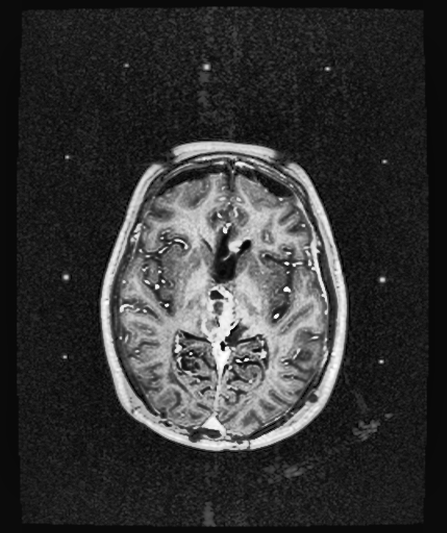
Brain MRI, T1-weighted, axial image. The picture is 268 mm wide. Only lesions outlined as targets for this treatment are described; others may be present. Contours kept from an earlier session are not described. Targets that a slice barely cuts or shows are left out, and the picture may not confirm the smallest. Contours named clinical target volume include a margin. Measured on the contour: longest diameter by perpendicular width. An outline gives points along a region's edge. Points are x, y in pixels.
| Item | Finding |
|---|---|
| Target | tumor, 34 x 23 mm, outline (216, 284) (224, 285) (233, 295) (233, 308) (240, 320) (226, 339) (212, 340) (200, 331) (200, 323) (209, 315) (208, 293) |